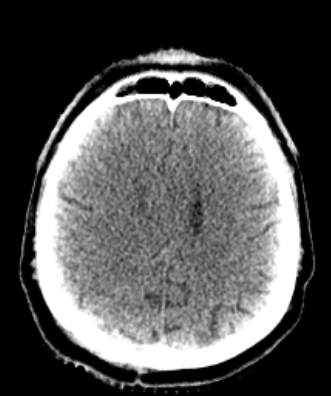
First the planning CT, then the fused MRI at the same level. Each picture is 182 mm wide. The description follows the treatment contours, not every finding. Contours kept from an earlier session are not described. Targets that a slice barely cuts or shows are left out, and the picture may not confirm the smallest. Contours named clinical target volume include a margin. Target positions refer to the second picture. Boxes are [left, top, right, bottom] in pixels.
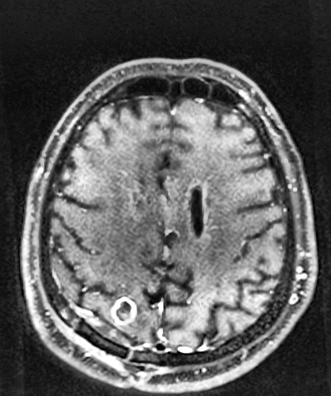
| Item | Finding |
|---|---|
| Target | metastasis in or next to the ventricles, 6 mm, box [183, 190, 193, 198] |